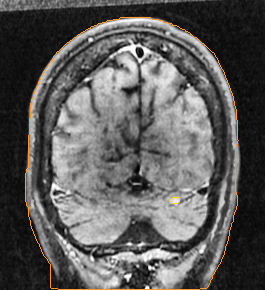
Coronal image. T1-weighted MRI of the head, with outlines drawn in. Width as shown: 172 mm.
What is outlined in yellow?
The gross tumor volume (GTV) of a metastasis in the left cerebellar hemisphere.
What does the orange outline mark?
The external contour of the head.